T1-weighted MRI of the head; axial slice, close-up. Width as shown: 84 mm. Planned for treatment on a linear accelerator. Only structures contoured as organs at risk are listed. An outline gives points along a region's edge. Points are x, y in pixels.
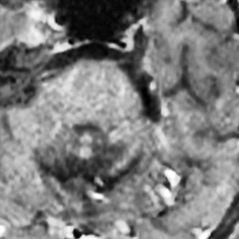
The brainstem is at outline 95,61 135,83 145,113 133,128 66,132 38,109 44,84.